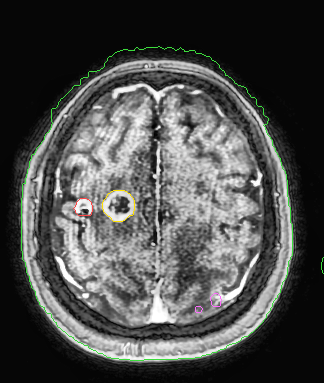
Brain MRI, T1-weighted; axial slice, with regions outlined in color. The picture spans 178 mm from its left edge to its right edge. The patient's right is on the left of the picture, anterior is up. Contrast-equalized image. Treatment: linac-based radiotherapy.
- Red: the gross tumor volume (GTV) of a metastasis in the right frontal lobe.
- Magenta: the combined planning target volume of several targets.
- Yellow: the gross tumor volume (GTV) of a metastasis in the right frontal lobe.
- Green: the external contour of the head.